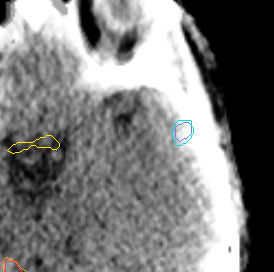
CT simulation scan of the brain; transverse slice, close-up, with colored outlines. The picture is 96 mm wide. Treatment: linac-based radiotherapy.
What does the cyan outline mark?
The planning target volume (PTV).
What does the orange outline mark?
The planning target volume (PTV).
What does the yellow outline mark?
The optic chiasm.
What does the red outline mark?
The gross tumor volume (GTV) of a metastasis in the right cerebellar hemisphere.
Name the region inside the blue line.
The gross tumor volume (GTV) of a metastasis in the left temporal lobe.